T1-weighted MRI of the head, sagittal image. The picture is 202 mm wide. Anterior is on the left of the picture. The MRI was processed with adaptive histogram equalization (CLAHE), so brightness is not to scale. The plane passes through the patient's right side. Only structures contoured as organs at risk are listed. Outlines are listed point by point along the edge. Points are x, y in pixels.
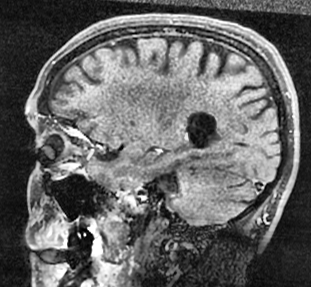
Right optic nerve: outline 76,145 79,145 83,150 77,150 75,148. Position of the right eye: outline 51,125 67,127 74,139 72,150 62,158 48,156 42,148 42,135.